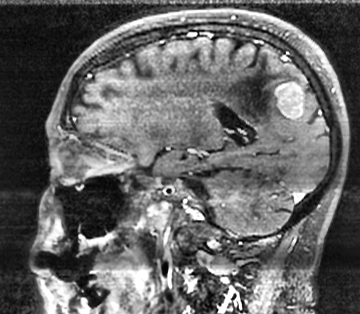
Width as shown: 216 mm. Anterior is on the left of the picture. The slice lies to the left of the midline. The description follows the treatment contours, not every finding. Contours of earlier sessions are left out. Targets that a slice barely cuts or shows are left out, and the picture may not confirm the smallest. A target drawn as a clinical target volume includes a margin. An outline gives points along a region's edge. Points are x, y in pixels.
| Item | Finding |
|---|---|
| Study | T1-weighted brain MRI for radiotherapy planning; sagittal slice |
| Target | metastasis in the left precuneus, 23 x 18 mm, outline 293,85 300,88 303,94 304,112 301,120 294,121 281,116 276,96 281,86 |